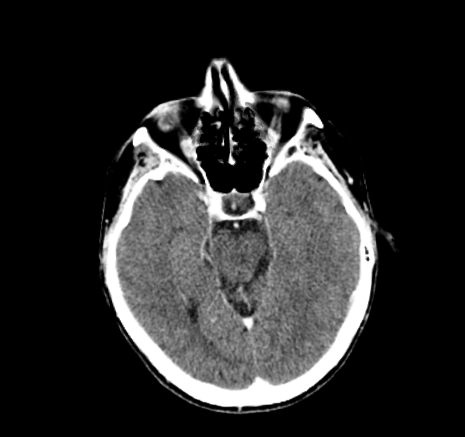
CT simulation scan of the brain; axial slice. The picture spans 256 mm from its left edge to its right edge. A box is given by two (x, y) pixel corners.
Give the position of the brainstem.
box (205, 234)-(268, 284)